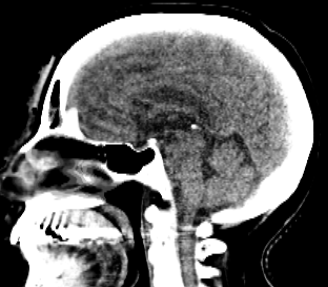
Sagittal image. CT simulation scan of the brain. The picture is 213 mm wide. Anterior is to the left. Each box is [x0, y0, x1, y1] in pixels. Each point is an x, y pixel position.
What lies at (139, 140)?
The optic chiasm.
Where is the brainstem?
box [166, 131, 205, 215]
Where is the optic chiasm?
box [135, 135, 149, 143]